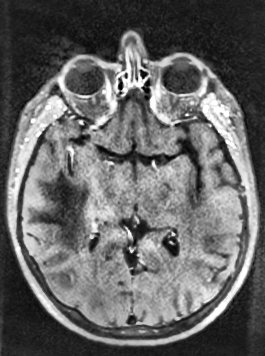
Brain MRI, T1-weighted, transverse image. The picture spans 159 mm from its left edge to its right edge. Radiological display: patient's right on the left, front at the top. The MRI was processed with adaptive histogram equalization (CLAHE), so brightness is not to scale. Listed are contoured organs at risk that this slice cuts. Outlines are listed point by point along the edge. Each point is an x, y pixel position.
Findings: Position of the left eye: outline (178, 52) (195, 54) (208, 72) (206, 86) (192, 100) (169, 97) (159, 82) (162, 64). Position of the right optic nerve: outline (93, 97) (99, 99) (99, 111) (94, 111) (92, 107) (91, 101). Position of the right eye: outline (81, 55) (92, 55) (108, 68) (108, 90) (95, 101) (79, 101) (65, 90) (65, 68). The left lens is at outline (177, 62) (190, 62) (190, 65) (188, 67) (177, 67) (175, 64). Position of the right lens: outline (81, 64) (91, 64) (92, 67) (90, 69) (81, 69) (79, 66). The left optic tract is at outline (143, 165) (148, 165) (159, 177) (163, 178) (163, 182) (160, 180) (153, 178) (153, 176). Position of the brainstem: outline (121, 172) (126, 173) (130, 179) (130, 182) (133, 184) (133, 189) (136, 193) (138, 190) (140, 183) (145, 178) (151, 177) (157, 184) (157, 193) (148, 202) (143, 202) (135, 196) (128, 202) (118, 202) (111, 199) (109, 196) (109, 182). Position of the right optic tract: outline (121, 164) (123, 164) (124, 167) (121, 171) (121, 172) (120, 173) (116, 173) (113, 176) (111, 176) (113, 174) (114, 172) (114, 169) (120, 166).